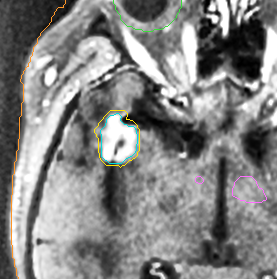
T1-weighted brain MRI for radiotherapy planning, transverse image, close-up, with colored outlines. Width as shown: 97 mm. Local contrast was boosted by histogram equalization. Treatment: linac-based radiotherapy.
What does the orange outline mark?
The external contour of the head.
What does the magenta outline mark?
The brainstem.
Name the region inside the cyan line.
The gross tumor volume (GTV) of a metastasis in the right temporal lobe.
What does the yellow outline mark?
The planning target volume (PTV).
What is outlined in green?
The right eye.